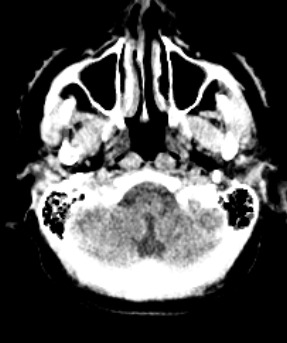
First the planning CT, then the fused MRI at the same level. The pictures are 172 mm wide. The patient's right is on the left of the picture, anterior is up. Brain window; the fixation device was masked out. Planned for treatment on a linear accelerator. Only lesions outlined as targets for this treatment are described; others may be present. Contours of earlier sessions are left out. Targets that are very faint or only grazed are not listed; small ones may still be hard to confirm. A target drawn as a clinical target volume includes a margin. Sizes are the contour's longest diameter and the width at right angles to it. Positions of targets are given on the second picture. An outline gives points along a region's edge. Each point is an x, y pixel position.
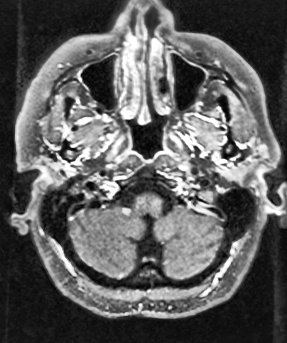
- A metastasis in the right cerebellopontine region measures 6 x 5 mm; position: outline (124, 206) (127, 208) (131, 208) (132, 213) (125, 214) (123, 212).